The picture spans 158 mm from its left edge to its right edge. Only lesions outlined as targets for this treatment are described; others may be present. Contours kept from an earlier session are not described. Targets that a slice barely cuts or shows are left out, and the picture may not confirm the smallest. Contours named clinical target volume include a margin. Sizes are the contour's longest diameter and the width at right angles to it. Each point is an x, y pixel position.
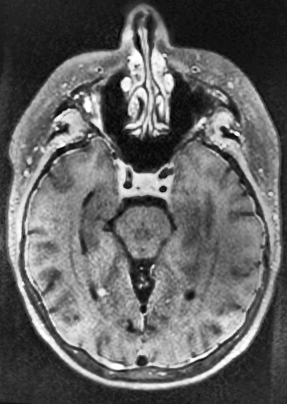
- Planning MRI of the brain, T1, axial image.
- A metastasis of 5 mm lies in the right temporal lobe.
- The brainstem is at (142, 229).